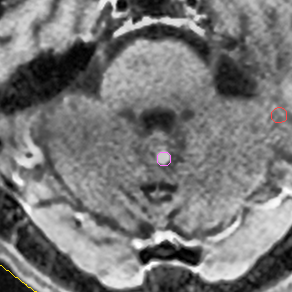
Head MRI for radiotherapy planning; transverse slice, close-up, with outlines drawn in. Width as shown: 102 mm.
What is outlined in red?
The prescription isodose surface of an earlier Gamma Knife session (18 Gy, 70% line).
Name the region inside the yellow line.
The external contour of the head.
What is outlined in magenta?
The gross tumor volume (GTV) of a metastasis in the cerebellum.